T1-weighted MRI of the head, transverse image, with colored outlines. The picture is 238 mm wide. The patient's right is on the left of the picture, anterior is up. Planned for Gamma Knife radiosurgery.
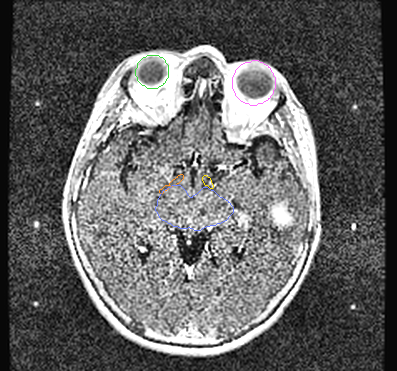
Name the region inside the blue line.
The brainstem.
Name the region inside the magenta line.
The left eye.
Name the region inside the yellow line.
The left optic tract.
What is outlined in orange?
The right optic tract.
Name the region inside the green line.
The right eye.